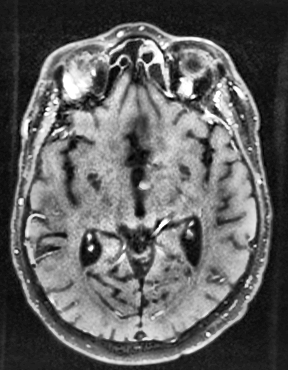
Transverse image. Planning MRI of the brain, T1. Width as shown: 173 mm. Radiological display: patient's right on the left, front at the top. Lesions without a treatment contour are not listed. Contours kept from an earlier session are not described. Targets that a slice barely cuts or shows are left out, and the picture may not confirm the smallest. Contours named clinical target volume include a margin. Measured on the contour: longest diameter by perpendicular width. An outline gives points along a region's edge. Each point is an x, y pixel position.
Findings: A tumor on the left, 10 x 6 mm: outline (141, 180) (148, 181) (153, 185) (152, 188) (149, 190) (139, 190) (137, 184).
Impression: Tumor on the left.